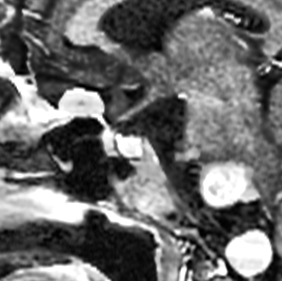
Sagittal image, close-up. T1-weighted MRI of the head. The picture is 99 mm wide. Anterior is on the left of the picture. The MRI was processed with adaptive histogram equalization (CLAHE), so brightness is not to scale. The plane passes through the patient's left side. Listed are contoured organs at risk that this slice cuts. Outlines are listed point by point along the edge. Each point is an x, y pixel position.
Optic chiasm: outline 148,87 167,88 172,96 159,96 144,108 136,111 134,116 118,116 140,99.